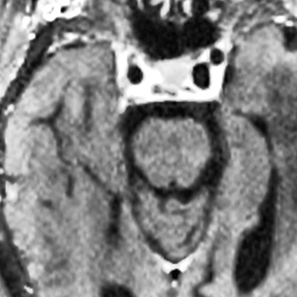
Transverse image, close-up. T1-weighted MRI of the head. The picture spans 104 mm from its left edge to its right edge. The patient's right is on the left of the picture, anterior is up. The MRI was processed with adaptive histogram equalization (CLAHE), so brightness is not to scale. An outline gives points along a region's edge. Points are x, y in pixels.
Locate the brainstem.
outline (153, 117) (189, 117) (210, 127) (216, 158) (201, 170) (194, 189) (158, 189) (133, 162) (135, 135)